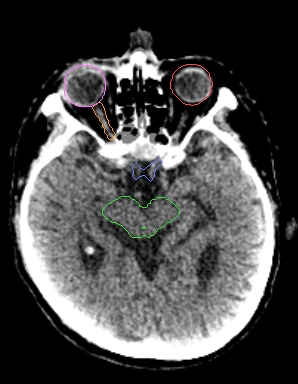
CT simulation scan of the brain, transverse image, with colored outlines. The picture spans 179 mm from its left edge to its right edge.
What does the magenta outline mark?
The right eye.
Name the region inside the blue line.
The optic chiasm.
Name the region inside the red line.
The left eye.
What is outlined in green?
The brainstem.
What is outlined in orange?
The right optic nerve.